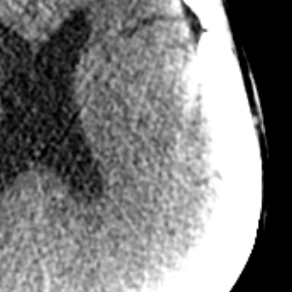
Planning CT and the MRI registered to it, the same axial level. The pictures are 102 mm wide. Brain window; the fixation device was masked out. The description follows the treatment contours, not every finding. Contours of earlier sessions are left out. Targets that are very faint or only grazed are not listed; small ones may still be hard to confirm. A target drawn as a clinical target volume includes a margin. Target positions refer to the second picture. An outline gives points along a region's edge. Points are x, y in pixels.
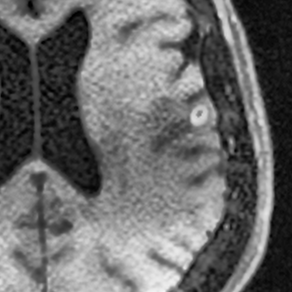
{"target": "metastasis in the left frontoparietal region, 8 x 6 mm, outline 199,107 207,108 209,120 201,127 191,126 190,114"}